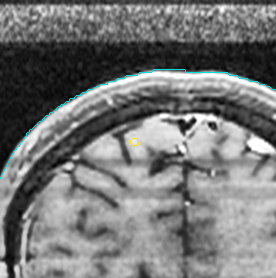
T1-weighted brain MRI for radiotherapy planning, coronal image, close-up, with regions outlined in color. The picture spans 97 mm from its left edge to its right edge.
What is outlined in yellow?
The gross tumor volume (GTV) of a metastasis in the right parietal lobe.
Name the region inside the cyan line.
The external contour of the head.